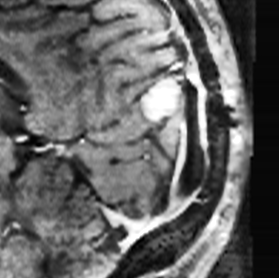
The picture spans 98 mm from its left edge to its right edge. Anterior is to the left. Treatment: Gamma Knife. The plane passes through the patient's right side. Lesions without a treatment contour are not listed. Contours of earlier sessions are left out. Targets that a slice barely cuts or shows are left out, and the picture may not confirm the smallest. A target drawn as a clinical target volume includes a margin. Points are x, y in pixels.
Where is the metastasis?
A metastasis in the right parieto-occipital region, 17 x 12 mm: (162, 100).
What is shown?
T1-weighted MRI of the head; sagittal slice, close-up.